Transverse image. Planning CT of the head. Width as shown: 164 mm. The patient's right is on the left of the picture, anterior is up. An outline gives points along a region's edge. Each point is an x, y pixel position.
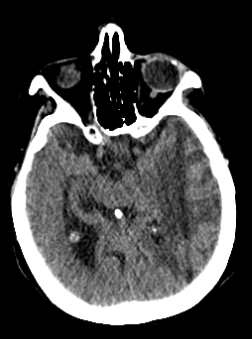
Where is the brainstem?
outline 125,167 134,167 141,183 152,188 141,200 127,207 117,205 106,209 87,196 87,188 101,173 111,172 117,182
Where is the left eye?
outline 156,48 174,52 183,64 183,78 170,91 152,91 141,80 141,61
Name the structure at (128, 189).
The brainstem.